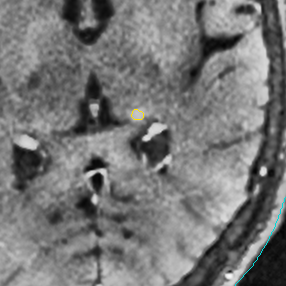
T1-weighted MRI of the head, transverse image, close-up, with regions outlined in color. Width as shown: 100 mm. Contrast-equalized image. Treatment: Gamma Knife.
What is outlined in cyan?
The external contour of the head.
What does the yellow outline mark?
The gross tumor volume (GTV) of a metastasis in the left thalamus.